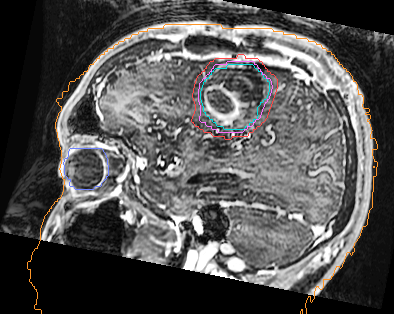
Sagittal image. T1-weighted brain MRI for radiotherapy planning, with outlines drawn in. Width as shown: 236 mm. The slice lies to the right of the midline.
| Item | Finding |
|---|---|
| Cyan | the gross tumor volume (GTV) of a tumor in the right frontoparietal region |
| Magenta | the clinical target volume (CTV) |
| Red | the planning target volume (PTV) |
| Blue | the right eye |
| Orange | the external contour of the head |